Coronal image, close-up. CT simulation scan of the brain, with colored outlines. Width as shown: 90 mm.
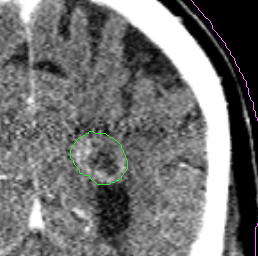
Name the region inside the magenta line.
The external contour of the head.
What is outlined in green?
The gross tumor volume (GTV) of a metastasis in the left parietal lobe.